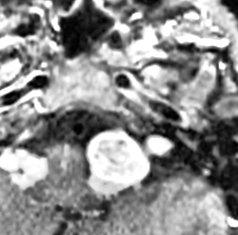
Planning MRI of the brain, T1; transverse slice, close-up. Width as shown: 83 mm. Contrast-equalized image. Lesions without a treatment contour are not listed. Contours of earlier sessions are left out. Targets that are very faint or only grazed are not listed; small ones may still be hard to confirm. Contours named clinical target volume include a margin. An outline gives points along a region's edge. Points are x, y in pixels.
A tumor on the left, 34 x 25 mm: outline (119, 123) (143, 142) (152, 131) (163, 131) (176, 147) (156, 159) (143, 174) (141, 187) (104, 192) (90, 186) (93, 167) (87, 144) (104, 126). Position of the brainstem: outline (53, 141) (85, 149) (87, 188) (93, 193) (93, 202) (87, 206) (46, 203) (29, 191) (29, 182) (46, 173). The cochlea is at outline (179, 123) (186, 123) (189, 126) (188, 140) (179, 140) (176, 137) (175, 128).